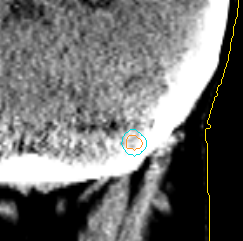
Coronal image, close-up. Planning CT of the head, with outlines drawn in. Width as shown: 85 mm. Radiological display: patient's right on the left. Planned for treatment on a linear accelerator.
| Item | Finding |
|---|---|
| Orange | the gross tumor volume (GTV) of a metastasis in the left cerebellar hemisphere |
| Cyan | the planning target volume (PTV) |
| Yellow | the external contour of the head |